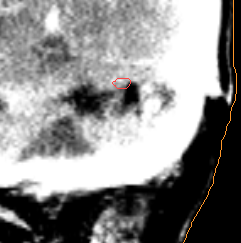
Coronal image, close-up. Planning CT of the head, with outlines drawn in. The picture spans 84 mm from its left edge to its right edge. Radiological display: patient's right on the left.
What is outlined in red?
The gross tumor volume (GTV) of a metastasis in the left cerebellar hemisphere.
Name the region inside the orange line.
The external contour of the head.